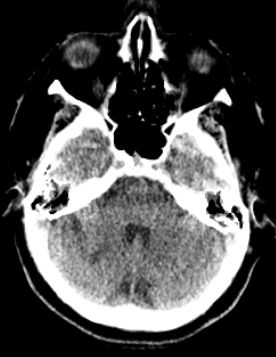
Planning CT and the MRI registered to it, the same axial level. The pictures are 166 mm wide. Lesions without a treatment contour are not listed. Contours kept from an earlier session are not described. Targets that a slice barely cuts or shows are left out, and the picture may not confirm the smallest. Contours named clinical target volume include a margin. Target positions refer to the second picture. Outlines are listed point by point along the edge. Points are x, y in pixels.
Position of the left lens: outline 191,51 199,51 200,54 198,56 189,56 189,52.
Position of the left eye: outline 195,48 205,48 213,53 214,70 207,75 198,76 187,71 187,52.
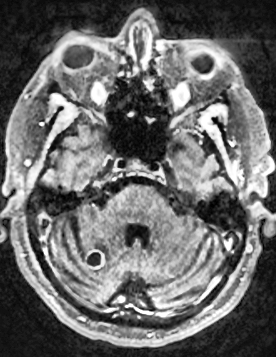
{"target": "metastasis in the right cerebellar hemisphere, 13 mm, outline 91,248 98,248 105,254 105,264 100,268 91,269 84,261 85,254"}